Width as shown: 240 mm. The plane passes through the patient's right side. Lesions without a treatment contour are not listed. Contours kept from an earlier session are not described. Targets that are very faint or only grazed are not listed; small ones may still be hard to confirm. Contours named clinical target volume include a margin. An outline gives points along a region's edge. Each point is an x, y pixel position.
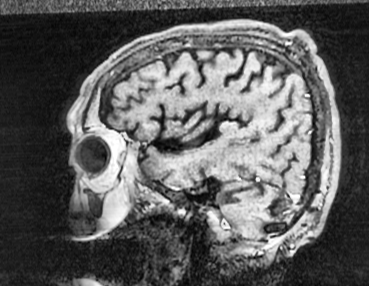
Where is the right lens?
outline 77,153 82,154 81,159 77,159
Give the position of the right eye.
outline 81,137 102,137 111,147 111,168 100,178 84,178 71,166 70,151
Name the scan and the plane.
Sagittal image. T1-weighted MRI of the head.
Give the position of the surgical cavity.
A resection cavity in the right cerebellar hemisphere, 24 x 19 mm: outline 276,196 288,196 294,202 298,202 299,211 294,217 290,217 286,224 270,224 264,217 264,209.